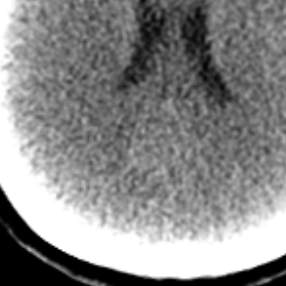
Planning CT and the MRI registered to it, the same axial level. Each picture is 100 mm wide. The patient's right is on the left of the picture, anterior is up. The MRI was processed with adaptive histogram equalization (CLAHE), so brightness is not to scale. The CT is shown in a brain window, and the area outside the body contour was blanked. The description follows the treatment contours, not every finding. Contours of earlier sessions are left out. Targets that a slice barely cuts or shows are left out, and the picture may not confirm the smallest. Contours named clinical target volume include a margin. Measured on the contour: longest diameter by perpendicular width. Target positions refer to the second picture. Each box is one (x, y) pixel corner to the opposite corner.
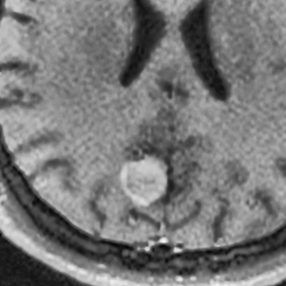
{"target": "metastasis on the right, 20 x 18 mm, box (119, 154) to (168, 207)"}